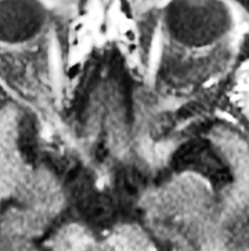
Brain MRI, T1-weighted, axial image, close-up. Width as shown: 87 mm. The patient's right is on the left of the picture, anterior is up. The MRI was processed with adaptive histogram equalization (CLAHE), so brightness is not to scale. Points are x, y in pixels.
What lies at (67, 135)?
The right optic nerve.
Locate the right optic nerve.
(67, 135)
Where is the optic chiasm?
(113, 171)